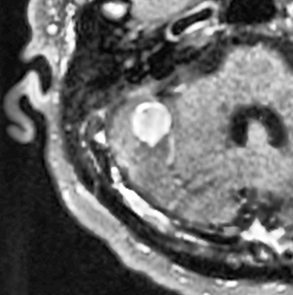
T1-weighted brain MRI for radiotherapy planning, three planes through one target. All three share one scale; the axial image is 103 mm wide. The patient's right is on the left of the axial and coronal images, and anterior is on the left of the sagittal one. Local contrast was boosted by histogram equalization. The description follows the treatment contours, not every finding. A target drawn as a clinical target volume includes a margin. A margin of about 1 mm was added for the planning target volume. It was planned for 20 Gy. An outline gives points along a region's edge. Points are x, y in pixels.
Axial: 13 mm across and 16 mm from front to back, outline 138,99 160,99 168,107 168,127 151,144 130,130 130,112.
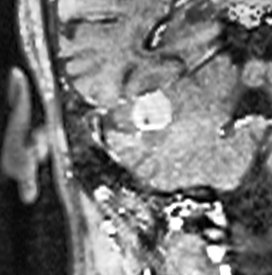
Coronal: 14 mm wide and 14 mm high, outline 148,90 161,91 171,108 160,128 141,131 133,125 130,108 132,100.
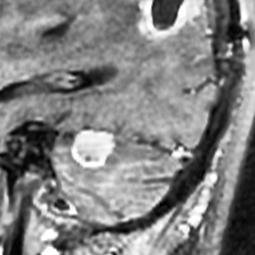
Sagittal: 16 mm from front to back and 14 mm high.
- The metastasis in the right cerebellar hemisphere measures 14 mm from side to side, 16 mm from front to back and 14 mm in height, with a volume of 1.5 mL.